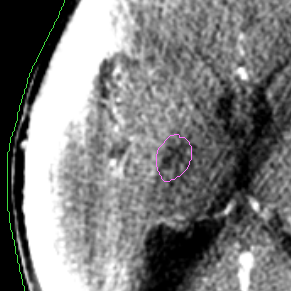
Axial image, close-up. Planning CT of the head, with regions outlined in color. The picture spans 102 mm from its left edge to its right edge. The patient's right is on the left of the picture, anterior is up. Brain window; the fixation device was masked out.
{"magenta": "the gross tumor volume (GTV) of a metastasis in the right thalamus", "green": "the external contour of the head"}